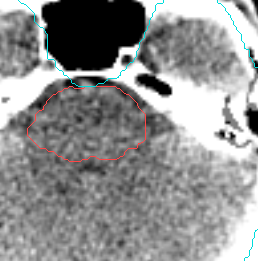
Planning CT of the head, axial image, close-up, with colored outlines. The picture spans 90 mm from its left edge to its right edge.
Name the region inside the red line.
The brainstem.
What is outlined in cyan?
The brain.